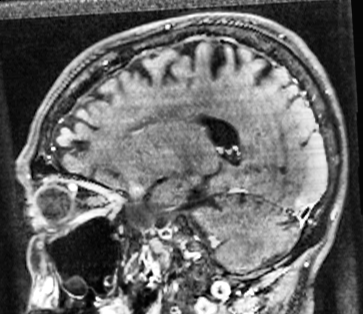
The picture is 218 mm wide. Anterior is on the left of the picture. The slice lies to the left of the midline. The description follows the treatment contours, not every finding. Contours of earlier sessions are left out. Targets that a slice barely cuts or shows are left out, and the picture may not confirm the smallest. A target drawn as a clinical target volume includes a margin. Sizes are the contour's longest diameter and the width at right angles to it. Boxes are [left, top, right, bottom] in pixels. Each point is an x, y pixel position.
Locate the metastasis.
A metastasis on the left measures 9 x 7 mm; position: box [295, 195, 309, 206].
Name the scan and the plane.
Sagittal image. T1-weighted brain MRI for radiotherapy planning.